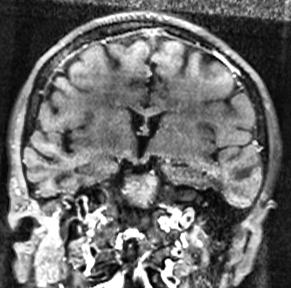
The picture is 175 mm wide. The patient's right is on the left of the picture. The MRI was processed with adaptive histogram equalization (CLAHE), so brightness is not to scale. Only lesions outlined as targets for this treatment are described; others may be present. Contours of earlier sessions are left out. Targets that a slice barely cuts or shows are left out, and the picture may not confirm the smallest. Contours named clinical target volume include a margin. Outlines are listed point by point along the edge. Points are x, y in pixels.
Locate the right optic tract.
outline 115,156 123,156 123,160 117,160 115,159
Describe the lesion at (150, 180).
There is a metastasis in the brainstem, 7 x 6 mm.
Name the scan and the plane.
Coronal image. T1-weighted MRI of the head.